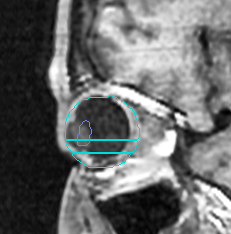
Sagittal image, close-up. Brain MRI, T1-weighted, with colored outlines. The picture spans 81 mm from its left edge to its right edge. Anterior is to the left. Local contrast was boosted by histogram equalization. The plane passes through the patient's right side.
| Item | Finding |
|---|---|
| Cyan | the right eye |
| Blue | the right lens |